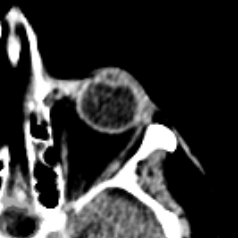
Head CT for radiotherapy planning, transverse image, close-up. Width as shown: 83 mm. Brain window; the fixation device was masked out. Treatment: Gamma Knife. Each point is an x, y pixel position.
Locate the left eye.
(108, 103)